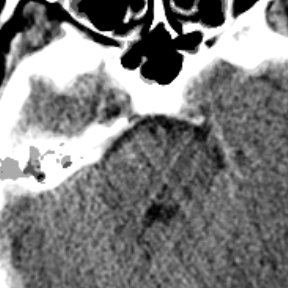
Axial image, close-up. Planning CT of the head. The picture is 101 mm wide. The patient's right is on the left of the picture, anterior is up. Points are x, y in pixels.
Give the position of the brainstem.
(173, 170)